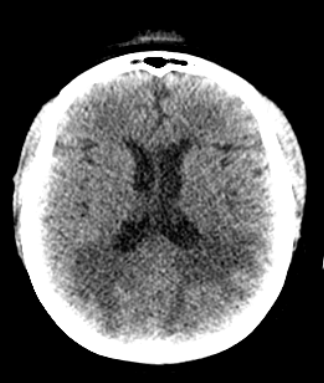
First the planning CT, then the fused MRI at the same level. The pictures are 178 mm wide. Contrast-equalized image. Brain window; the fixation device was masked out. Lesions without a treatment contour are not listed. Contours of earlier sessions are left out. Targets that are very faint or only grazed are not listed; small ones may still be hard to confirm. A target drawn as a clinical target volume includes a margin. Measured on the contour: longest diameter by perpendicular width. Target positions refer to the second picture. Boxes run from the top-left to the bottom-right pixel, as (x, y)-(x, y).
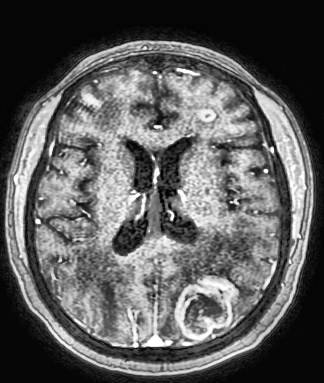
There is a metastasis in the left parietal lobe, 38 x 31 mm, at box (175, 277)-(237, 341). A metastasis in the left frontal lobe, 10 x 8 mm: box (197, 109)-(215, 122).